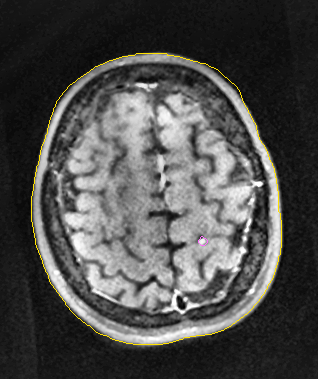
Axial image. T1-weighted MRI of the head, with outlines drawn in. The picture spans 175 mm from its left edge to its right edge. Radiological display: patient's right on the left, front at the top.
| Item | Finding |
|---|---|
| Magenta | the gross tumor volume (GTV) of a metastasis in the left frontal lobe |
| Yellow | the external contour of the head |